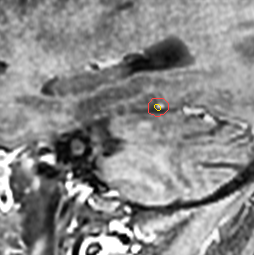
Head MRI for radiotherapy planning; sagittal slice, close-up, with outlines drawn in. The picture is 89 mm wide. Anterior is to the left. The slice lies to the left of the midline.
{"yellow": "the gross tumor volume (GTV) of a metastasis on the left", "red": "the planning target volume (PTV)"}